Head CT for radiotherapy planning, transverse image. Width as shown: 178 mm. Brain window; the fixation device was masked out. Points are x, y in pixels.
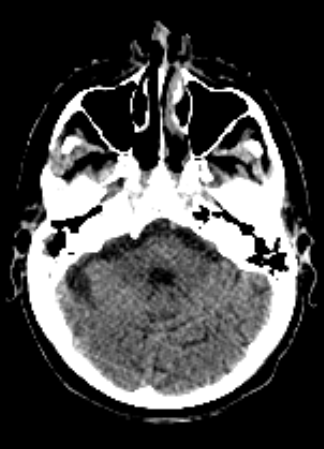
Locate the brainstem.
(165, 247)